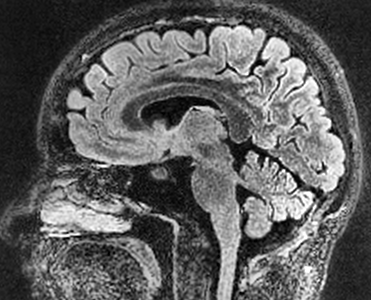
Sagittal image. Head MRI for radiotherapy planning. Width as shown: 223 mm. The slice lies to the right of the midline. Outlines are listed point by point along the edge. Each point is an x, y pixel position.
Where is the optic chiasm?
outline (164, 156) (176, 156) (176, 160) (160, 161)
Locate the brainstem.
outline (212, 144) (228, 146) (239, 158) (234, 166) (238, 171) (235, 193) (242, 229) (239, 243) (223, 243) (213, 219) (193, 192) (191, 172) (195, 166) (187, 151)
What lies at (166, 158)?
The optic chiasm.